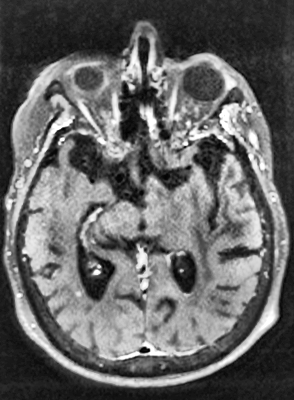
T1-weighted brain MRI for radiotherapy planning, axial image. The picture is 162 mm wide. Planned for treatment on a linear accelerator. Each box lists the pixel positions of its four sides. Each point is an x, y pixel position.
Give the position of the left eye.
box left=179, top=54, right=224, bottom=98
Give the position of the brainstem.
box left=93, top=194, right=174, bottom=233
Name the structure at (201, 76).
The left eye.